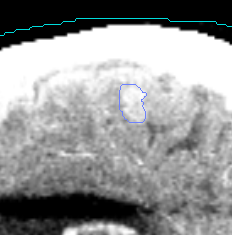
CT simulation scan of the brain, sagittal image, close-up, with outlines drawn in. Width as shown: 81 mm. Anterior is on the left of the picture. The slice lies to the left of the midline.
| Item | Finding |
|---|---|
| Blue | the gross tumor volume (GTV) of a metastasis in the left frontoparietal region |
| Cyan | the external contour of the head |